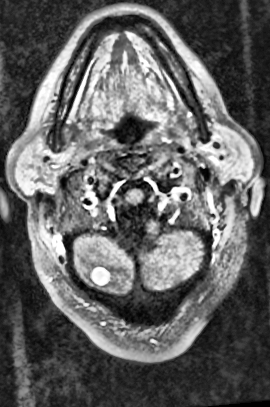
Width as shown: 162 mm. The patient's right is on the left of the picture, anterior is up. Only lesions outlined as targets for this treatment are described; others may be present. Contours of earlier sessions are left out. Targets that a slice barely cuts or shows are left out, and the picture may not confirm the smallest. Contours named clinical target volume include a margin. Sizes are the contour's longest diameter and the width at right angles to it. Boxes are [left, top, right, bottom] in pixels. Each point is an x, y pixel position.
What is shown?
Planning MRI of the brain, T1; transverse slice.
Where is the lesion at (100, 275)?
There is a metastasis in the right cerebellar hemisphere, 13 x 12 mm.